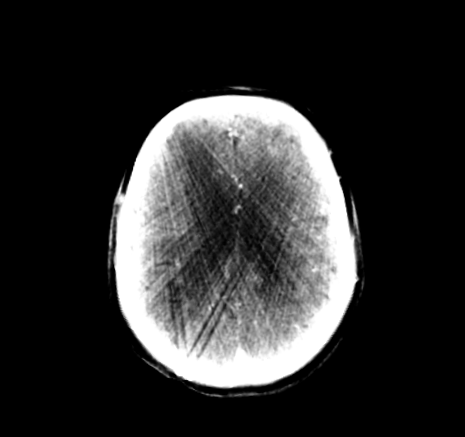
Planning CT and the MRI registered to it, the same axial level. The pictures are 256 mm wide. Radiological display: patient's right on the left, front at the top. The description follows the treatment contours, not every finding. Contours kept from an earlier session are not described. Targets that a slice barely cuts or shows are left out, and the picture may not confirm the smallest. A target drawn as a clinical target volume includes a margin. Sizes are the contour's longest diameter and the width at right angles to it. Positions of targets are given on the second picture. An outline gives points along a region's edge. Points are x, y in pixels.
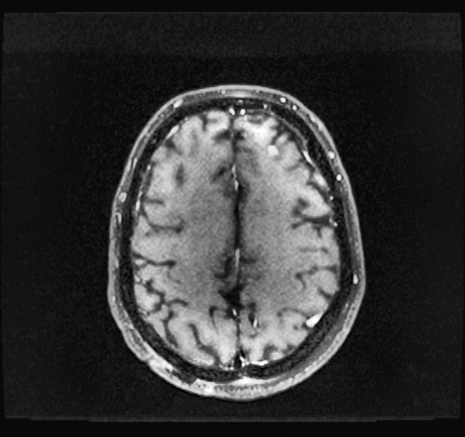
Findings: A metastasis in the left frontal lobe measures 6 mm; position: outline 269,146 274,146 277,149 278,154 270,156 268,152.